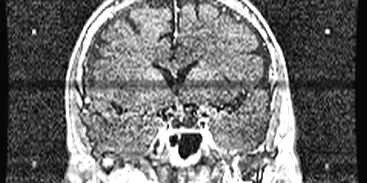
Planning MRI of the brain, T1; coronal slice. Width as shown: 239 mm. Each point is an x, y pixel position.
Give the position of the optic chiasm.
(174, 112)